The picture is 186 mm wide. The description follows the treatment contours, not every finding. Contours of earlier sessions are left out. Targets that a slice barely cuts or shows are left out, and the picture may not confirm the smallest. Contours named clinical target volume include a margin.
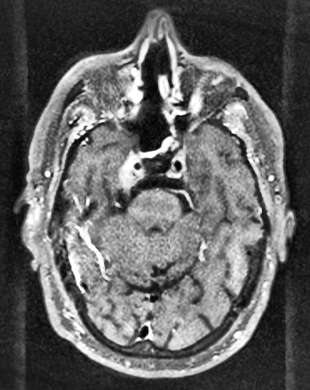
Findings: T1-weighted MRI of the head; transverse slice. A tumor of 21 x 16 mm lies at the right skull base.
Impression: Tumor at the right skull base.